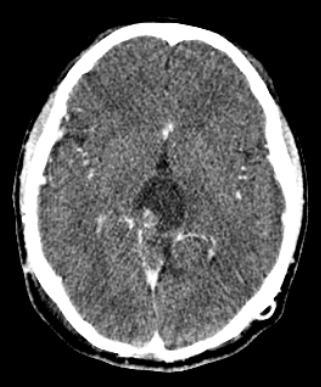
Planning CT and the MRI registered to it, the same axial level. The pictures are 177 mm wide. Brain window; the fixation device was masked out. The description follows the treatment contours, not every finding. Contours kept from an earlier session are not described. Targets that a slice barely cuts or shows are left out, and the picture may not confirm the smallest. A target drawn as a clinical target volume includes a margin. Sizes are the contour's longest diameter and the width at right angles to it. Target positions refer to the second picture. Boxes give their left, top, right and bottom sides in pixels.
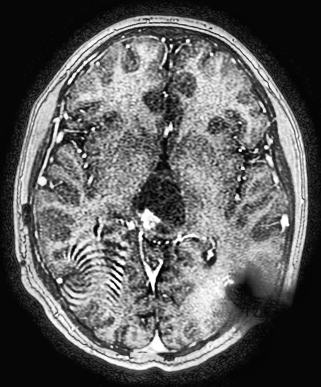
A tumor on the right measures 14 x 12 mm; position: box left=139, top=208, right=161, bottom=233.